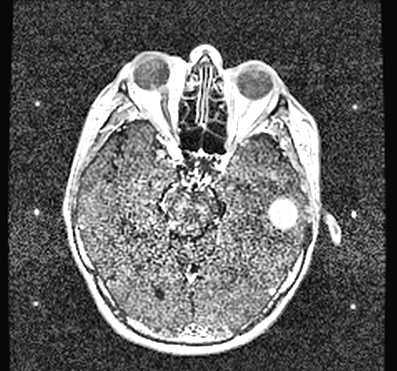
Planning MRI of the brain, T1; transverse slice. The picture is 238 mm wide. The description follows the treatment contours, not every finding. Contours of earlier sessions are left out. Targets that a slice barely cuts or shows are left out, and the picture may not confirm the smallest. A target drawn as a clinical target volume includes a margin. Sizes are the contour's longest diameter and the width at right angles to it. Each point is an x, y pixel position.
Findings: A metastasis on the left measures 22 x 20 mm; position: (282, 213).
Impression: Metastasis on the left.